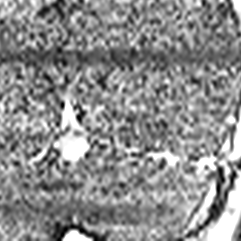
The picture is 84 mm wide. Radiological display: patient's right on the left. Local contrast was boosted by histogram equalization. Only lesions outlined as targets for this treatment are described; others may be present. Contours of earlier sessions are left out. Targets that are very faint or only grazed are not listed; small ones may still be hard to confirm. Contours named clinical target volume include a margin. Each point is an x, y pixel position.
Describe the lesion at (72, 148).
There is a metastasis, 14 mm.
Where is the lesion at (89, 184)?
There is a metastasis, 7 x 5 mm.
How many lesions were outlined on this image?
Two.
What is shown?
Coronal image, close-up. T1-weighted MRI of the head.